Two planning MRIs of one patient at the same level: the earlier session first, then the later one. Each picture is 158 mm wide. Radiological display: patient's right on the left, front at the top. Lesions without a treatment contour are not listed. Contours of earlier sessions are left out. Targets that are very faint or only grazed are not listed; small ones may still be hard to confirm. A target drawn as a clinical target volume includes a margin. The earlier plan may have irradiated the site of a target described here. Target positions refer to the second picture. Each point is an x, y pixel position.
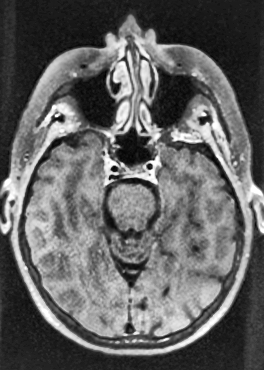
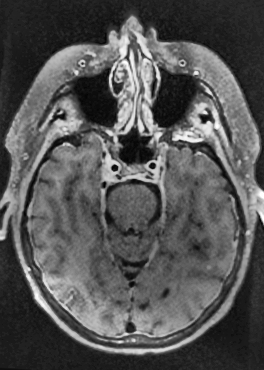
- On the later scan a metastasis in the left temporal lobe was outlined as a new target, 4 mm, position (208, 267); the earlier plan had no target here.